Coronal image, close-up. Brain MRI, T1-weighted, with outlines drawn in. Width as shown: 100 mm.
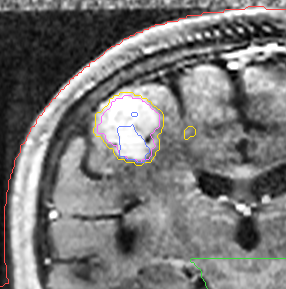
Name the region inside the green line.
The brainstem.
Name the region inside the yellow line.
The planning target volume (PTV).
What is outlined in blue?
A hemorrhage in the postcentral gyrus.
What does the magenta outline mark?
The gross tumor volume (GTV) of a metastasis in the right frontal lobe.
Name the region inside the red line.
The external contour of the head.